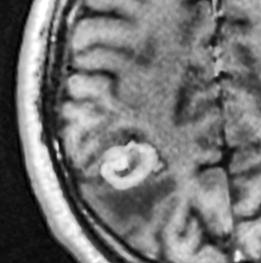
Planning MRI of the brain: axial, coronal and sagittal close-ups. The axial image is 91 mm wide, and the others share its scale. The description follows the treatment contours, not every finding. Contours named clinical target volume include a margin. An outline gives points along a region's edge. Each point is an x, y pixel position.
Axial: 20 mm across and 16 mm from front to back.
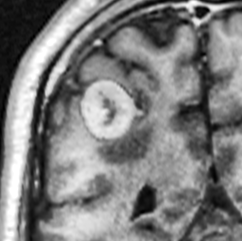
Coronal: 20 mm wide and 20 mm high, outline 96,82 119,86 139,111 120,140 98,142 84,127 81,102.
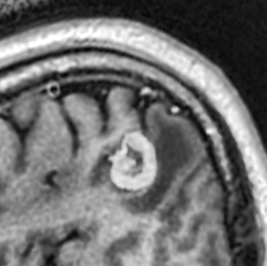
Sagittal: 16 mm from front to back and 20 mm high.
The metastasis in the right posterior parietal lobe measures 21 mm from side to side, 17 mm from front to back and 20 mm in height, with a volume of 3.0 mL.